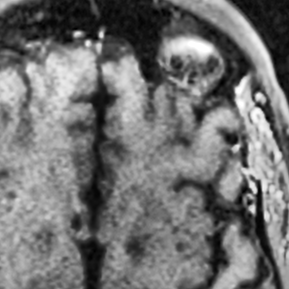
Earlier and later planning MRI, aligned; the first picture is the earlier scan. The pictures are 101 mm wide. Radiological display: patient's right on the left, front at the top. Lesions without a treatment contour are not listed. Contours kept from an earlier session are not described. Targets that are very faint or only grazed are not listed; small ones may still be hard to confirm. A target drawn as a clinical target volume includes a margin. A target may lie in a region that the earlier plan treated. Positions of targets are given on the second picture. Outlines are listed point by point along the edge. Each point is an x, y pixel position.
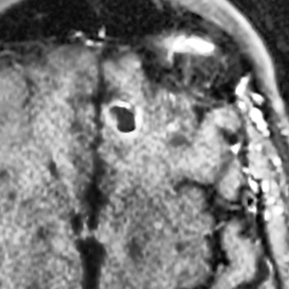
- New target on the later scan: a metastasis in the left frontal lobe, 14 x 12 mm, position outline 118,103 131,105 139,115 139,132 132,139 120,137 106,123 108,110. The earlier plan had no target at this site.
- New target on the later scan: a metastasis in the left frontal lobe, 5 mm, position outline 172,123 178,123 180,132 176,134 168,132 168,127. The earlier plan had no target at this site.